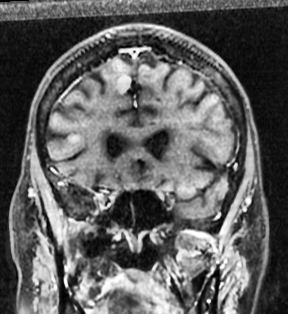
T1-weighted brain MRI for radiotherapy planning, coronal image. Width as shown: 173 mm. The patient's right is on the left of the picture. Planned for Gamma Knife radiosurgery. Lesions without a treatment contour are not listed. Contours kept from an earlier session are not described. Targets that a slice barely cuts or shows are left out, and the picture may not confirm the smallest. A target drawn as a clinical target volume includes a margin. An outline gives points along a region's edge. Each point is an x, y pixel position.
Findings: A metastasis in the right frontal lobe measures 8 x 6 mm; position: outline 71,133 81,133 81,138 78,141 70,141 69,135. A metastasis in the right frontal lobe measures 13 x 9 mm; position: outline 121,75 131,76 131,86 128,89 127,93 118,93 117,82.
Impression: 2 targets described on this slice.